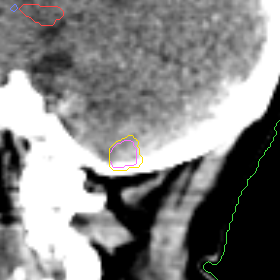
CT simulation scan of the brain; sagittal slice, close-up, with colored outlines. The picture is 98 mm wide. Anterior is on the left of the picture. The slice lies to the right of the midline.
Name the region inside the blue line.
The right optic tract.
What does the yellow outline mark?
The planning target volume (PTV).
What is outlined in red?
The brainstem.
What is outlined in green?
The external contour of the head.
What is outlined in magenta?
The gross tumor volume (GTV) of a metastasis in the right cerebellar hemisphere.